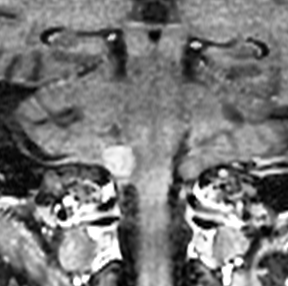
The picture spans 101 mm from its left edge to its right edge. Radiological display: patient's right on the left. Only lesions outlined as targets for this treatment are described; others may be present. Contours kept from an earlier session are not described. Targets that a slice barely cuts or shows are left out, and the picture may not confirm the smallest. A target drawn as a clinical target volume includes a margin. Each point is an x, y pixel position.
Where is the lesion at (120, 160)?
In the right posterior fossa, a resection cavity of 14 x 11 mm.
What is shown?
T1-weighted brain MRI for radiotherapy planning; coronal slice, close-up.